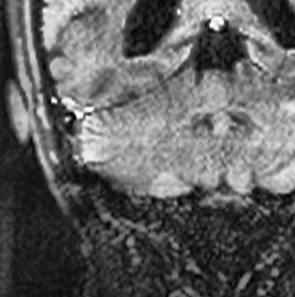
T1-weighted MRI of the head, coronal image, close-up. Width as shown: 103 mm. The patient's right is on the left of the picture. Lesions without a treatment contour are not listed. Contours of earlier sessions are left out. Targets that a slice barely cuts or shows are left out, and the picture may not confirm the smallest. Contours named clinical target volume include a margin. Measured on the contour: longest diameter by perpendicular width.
There is a metastasis in the right cerebellar hemisphere, 14 x 9 mm.